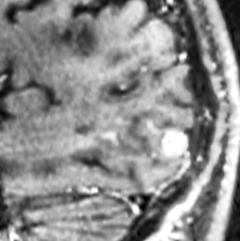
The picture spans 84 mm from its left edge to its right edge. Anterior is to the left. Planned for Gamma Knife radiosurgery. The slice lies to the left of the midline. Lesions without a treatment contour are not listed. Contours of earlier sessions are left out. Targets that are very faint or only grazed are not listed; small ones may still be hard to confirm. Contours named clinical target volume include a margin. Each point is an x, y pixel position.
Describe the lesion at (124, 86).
In the left parieto-occipital region, a metastasis of 3 mm.
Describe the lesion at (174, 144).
There is a metastasis in the left occipital lobe, 10 mm.
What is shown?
Sagittal image, close-up. T1-weighted MRI of the head.